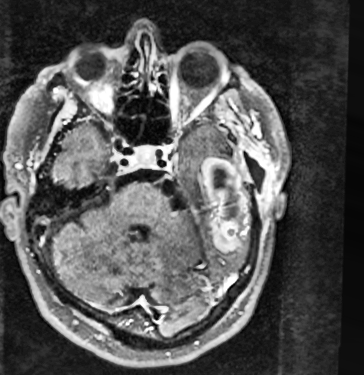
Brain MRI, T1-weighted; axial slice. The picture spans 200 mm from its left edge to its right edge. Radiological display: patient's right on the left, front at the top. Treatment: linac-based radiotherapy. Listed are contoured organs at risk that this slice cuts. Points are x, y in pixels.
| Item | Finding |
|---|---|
| Left eye | (198, 67) |
| Left lens | (196, 53) |
| Right eye | (91, 63) |
| Brainstem | (134, 202) |